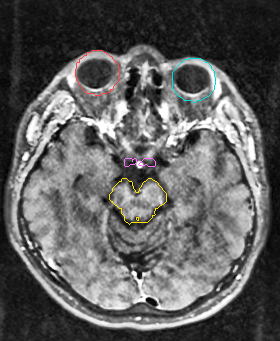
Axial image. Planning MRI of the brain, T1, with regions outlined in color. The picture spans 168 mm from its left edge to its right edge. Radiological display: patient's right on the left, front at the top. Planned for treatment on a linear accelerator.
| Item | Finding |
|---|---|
| Cyan | the left eye |
| Yellow | the brainstem |
| Red | the right eye |
| Magenta | the optic chiasm |